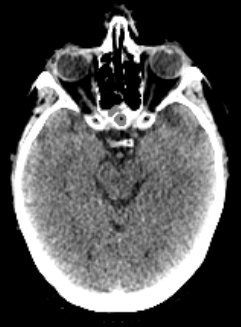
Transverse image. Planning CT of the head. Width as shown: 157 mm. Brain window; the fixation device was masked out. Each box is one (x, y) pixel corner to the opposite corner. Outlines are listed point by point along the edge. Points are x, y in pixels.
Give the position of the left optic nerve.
outline 151,83 157,84 157,97 154,100 152,106 149,108 146,117 144,119 137,120 137,115 140,113 140,109 146,100 147,90
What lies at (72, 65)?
The right eye.
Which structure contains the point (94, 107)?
The right optic nerve.
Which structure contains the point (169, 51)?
The left lens.
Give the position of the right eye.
box (54, 47) to (91, 84)